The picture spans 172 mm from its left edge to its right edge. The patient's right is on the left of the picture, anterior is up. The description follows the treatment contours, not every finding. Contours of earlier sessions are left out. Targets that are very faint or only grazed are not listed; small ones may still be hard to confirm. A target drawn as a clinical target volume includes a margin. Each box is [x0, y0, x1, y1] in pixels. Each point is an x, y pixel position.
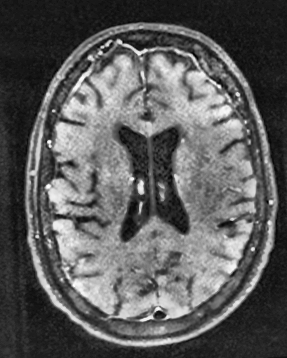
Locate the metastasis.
A metastasis in the right temporo-occipital region measures 3 mm; position: box [79, 259, 84, 264].
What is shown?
Brain MRI, T1-weighted, axial image.